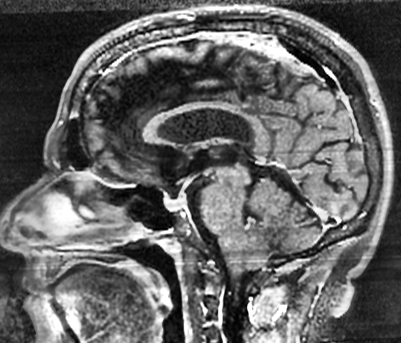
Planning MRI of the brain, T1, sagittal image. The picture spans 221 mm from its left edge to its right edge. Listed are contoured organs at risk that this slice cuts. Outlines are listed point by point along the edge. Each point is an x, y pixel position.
{"optic chiasm": "outline 187,177 188,180 184,182 181,185 181,186 179,186 178,187 172,187 174,184 178,182 179,180 181,179 181,178 185,178"}